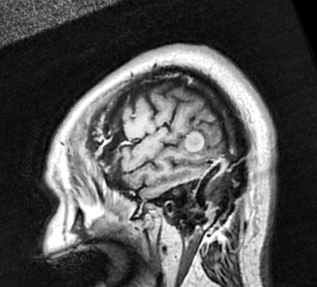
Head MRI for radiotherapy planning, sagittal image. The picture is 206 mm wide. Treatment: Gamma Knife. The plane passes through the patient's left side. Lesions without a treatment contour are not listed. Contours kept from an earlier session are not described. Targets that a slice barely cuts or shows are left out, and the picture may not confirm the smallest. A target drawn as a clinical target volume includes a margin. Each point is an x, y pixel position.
Findings: There is a metastasis in the left posterior temporal lobe, 14 x 12 mm, at (194, 141).
Impression: Metastasis in the left posterior temporal lobe.